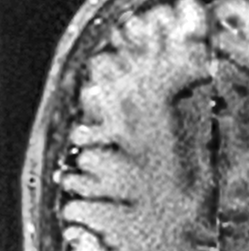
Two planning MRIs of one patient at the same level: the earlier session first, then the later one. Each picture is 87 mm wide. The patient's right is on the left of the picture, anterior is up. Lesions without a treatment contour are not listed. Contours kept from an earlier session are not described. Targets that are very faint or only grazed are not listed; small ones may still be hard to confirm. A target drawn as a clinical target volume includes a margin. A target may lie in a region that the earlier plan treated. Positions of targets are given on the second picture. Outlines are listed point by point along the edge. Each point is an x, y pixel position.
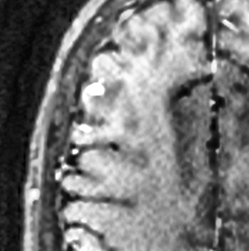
Findings: On the later scan the metastasis in the right frontal lobe was outlined again, 5 mm, position outline 89,89 102,89 104,95 92,98. Its outlined volume was 0.02 mL in the earlier plan and is 0.03 mL now.